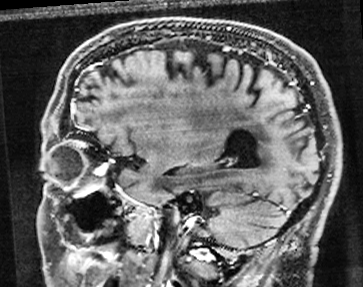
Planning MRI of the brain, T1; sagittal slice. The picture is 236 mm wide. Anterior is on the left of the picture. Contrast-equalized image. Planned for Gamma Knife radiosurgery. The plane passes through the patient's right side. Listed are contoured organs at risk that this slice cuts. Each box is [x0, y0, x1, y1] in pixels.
Findings: Position of the right lens: box [46, 160, 55, 170].